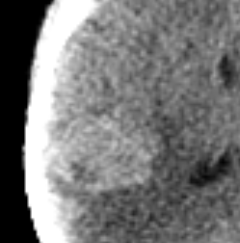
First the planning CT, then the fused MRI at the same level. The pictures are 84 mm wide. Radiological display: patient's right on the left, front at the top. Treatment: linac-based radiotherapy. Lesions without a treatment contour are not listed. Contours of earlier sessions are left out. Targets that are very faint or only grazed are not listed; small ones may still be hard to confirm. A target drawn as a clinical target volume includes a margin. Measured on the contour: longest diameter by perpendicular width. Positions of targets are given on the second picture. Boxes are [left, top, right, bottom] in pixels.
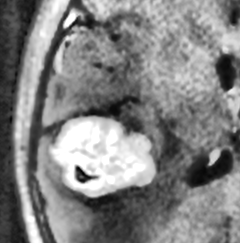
Findings: There is a metastasis on the right, 38 x 30 mm, at box [49, 117, 155, 199].